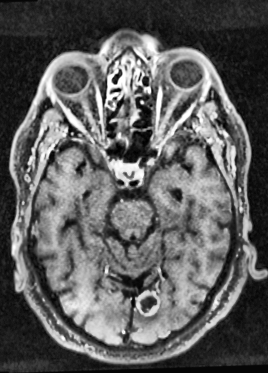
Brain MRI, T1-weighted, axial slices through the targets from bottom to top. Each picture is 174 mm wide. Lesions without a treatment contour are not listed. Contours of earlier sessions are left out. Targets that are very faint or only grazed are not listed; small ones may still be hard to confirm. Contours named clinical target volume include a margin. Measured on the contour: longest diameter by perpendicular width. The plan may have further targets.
A metastasis on the left measures 18 x 17 mm.
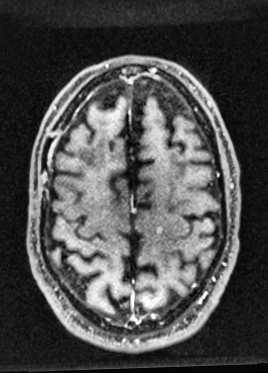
There is a metastasis in the left frontal lobe, 4 mm.
The plan has two targets with a total volume of 2.4 mL. Largest target: metastasis on the left, 2.4 mL.